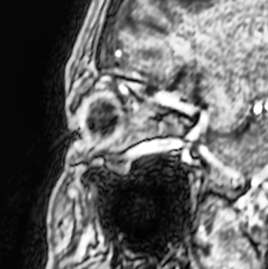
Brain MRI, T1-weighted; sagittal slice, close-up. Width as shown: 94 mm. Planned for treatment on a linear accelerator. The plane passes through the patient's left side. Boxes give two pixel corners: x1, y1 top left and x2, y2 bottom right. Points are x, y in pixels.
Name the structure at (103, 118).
The left eye.
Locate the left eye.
box x1=72 y1=87 x2=134 y2=151
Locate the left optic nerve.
box x1=162 y1=113 x2=191 y2=125